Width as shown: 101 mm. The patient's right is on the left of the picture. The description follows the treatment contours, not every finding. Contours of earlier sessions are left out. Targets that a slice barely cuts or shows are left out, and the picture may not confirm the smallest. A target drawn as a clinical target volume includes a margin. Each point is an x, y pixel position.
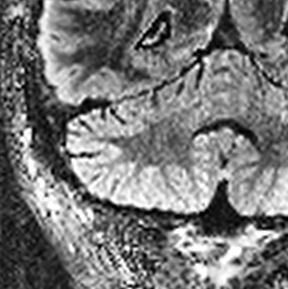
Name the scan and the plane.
Head MRI for radiotherapy planning; coronal slice, close-up.
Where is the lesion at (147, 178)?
In the right cerebellar hemisphere, a metastasis of 4 mm.